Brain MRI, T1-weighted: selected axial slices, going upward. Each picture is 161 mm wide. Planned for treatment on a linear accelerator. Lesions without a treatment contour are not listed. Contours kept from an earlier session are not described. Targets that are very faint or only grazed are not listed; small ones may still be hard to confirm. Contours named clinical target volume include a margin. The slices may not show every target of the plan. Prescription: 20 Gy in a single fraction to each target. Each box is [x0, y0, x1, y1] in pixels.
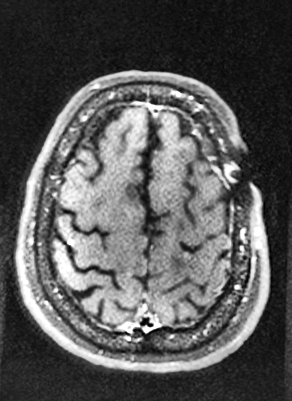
There is a metastasis in the right frontal lobe, 4 mm, at box [126, 272, 132, 278].
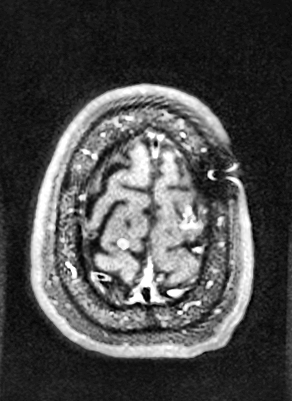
There is a metastasis in the right superior frontal lobe, 7 mm, at box [117, 239, 128, 251].
The plan has two targets with a total volume of 0.15 mL. Largest target: metastasis in the right superior frontal lobe, 0.13 mL.